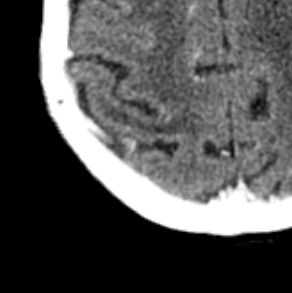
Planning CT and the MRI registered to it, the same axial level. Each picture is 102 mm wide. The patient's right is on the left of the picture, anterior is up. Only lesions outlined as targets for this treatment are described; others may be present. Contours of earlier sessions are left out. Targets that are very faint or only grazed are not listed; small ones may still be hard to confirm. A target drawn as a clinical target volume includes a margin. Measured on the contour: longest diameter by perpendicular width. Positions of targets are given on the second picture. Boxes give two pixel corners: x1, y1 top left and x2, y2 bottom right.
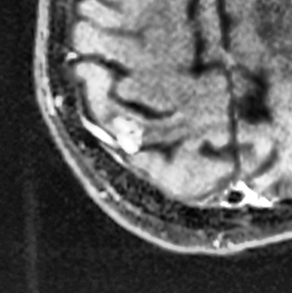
- There is a metastasis in the right postcentral gyrus, 14 x 10 mm, at box x1=116 y1=119 x2=143 y2=153.